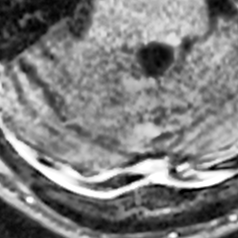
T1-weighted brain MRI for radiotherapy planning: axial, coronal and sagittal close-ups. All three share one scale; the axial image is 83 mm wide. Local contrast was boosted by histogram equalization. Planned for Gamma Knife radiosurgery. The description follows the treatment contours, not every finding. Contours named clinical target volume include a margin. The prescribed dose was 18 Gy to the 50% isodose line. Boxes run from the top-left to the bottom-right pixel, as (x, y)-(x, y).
Axial: 9 mm across and 7 mm from front to back.
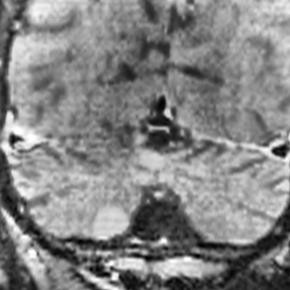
Coronal: 8 mm wide and 5 mm high, box (141, 154)-(164, 169).
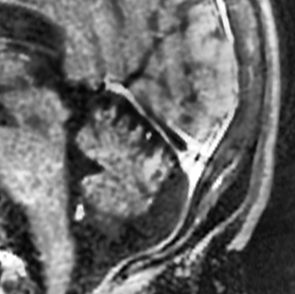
Sagittal: 8 mm from front to back and 6 mm high, box (144, 158)-(167, 175).
The metastasis in the cerebellar vermis measures 9 mm from side to side, 9 mm from front to back and 6 mm in height, with a volume of 0.16 mL.